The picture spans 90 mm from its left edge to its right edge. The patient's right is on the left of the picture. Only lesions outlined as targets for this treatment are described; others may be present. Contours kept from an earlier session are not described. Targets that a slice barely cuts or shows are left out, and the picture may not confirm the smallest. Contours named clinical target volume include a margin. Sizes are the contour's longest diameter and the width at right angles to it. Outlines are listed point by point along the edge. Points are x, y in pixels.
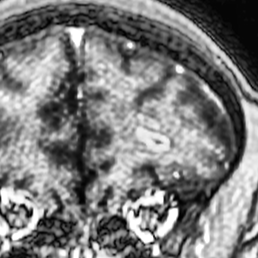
Findings: Coronal image, close-up. Brain MRI, T1-weighted. There is a metastasis in the left frontal lobe, 12 x 7 mm, at outline 139,130 161,133 169,145 163,153 154,153 141,143 138,138.
Impression: Metastasis in the left frontal lobe.